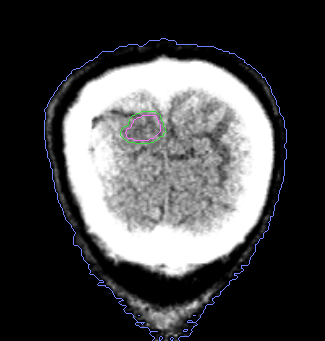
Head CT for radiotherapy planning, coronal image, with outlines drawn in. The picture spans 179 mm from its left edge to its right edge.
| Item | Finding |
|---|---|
| Magenta | the gross tumor volume (GTV) of a metastasis in the right parieto-occipital region |
| Green | the planning target volume (PTV) |
| Blue | the external contour of the head |